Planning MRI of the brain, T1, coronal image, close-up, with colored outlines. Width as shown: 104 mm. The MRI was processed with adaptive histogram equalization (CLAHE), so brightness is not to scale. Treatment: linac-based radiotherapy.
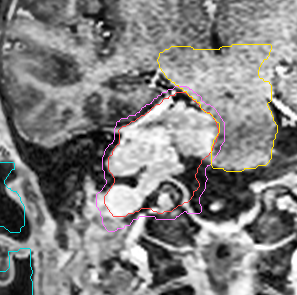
{"red": "the gross tumor volume (GTV) of a tumor on the right", "magenta": "the planning target volume (PTV)", "yellow": "the brainstem", "cyan": "the external contour of the head"}